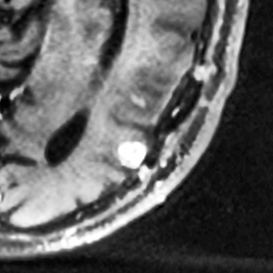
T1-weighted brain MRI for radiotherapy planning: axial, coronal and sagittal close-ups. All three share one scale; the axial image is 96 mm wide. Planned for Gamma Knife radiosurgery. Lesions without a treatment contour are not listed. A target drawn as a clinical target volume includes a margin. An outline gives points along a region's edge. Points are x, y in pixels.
Axial: 10 mm across and 9 mm from front to back, outline (125, 141) (139, 141) (148, 147) (145, 160) (140, 167) (128, 167) (121, 161) (119, 147).
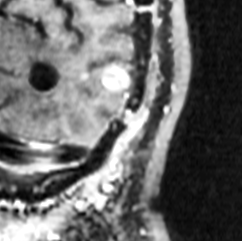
Coronal: 10 mm wide and 8 mm high.
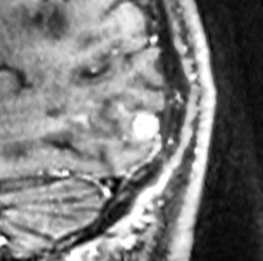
Sagittal: 9 mm from front to back and 8 mm high, outline (136, 116) (153, 116) (159, 122) (157, 134) (152, 139) (134, 139) (132, 125).
- Target: a metastasis in the left occipital lobe, 10 x 10 x 8 mm (transverse, anteroposterior, craniocaudal), 0.41 mL.